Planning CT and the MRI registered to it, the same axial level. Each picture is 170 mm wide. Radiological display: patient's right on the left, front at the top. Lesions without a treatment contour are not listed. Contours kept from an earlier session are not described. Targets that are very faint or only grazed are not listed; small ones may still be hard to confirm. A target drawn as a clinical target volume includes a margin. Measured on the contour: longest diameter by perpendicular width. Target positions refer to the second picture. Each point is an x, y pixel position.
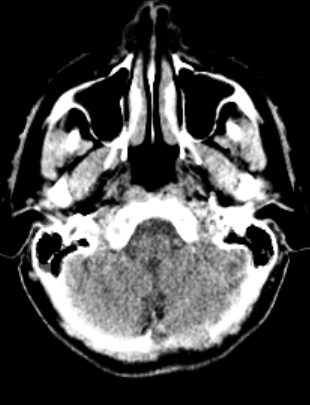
Brainstem: (154, 244).
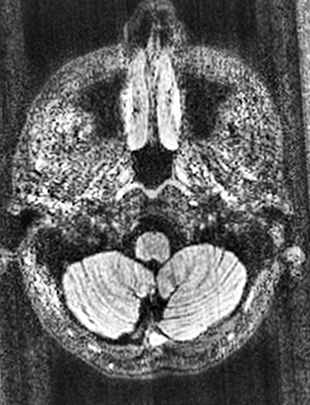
Findings: A metastasis in the right cerebellar hemisphere, 4 mm: (106, 275).